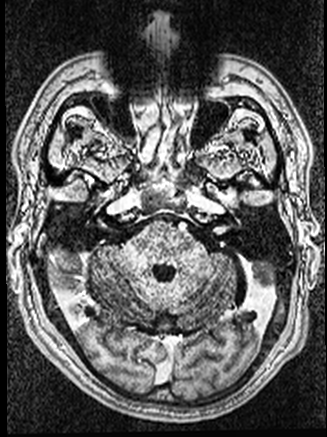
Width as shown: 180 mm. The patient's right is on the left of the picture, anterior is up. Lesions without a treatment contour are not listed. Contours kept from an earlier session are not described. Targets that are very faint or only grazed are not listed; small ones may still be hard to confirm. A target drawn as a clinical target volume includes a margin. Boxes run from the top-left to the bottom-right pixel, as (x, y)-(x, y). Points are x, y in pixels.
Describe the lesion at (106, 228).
In the right internal auditory canal, a lesion of 14 x 6 mm.
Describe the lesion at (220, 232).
A lesion in the left internal auditory canal measures 10 x 6 mm.
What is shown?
T1-weighted MRI of the head; transverse slice.
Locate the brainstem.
box (134, 214)-(201, 263)